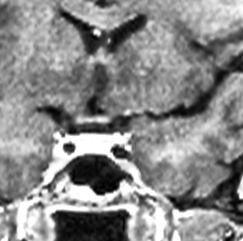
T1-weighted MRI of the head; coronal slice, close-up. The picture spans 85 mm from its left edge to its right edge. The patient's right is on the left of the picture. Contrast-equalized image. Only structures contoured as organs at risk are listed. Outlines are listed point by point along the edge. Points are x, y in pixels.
- The optic chiasm is at outline 81,113 107,113 111,119 78,119.